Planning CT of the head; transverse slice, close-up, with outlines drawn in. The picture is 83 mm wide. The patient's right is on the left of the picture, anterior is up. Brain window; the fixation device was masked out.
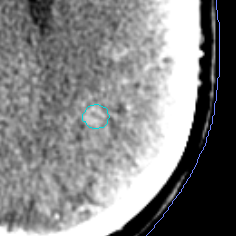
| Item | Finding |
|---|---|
| Cyan | the gross tumor volume (GTV) of a metastasis in the left parietal lobe |
| Blue | the external contour of the head |